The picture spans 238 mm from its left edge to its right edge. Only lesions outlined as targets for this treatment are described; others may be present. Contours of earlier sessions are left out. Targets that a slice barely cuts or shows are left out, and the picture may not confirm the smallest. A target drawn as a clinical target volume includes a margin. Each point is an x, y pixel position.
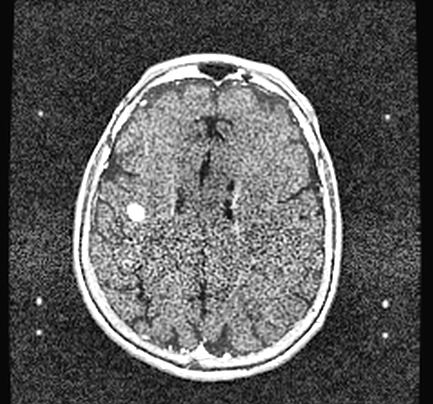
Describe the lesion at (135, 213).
On the right, a metastasis of 13 x 12 mm.
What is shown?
Planning MRI of the brain, T1, axial image.